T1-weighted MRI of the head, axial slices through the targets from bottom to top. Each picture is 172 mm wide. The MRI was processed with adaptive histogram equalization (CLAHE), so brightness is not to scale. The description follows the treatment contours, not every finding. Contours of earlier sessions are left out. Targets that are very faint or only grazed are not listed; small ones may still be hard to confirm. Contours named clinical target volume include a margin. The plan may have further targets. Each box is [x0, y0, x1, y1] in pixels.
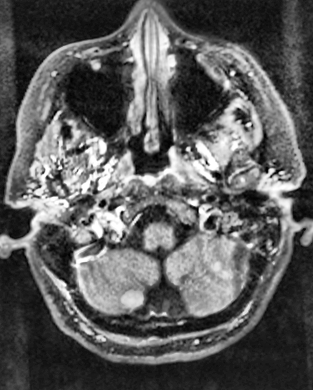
A metastasis in the right cerebellar hemisphere, 13 x 10 mm: box [121, 290, 144, 308]. A metastasis in the left cerebellar hemisphere measures 4 mm; position: box [211, 264, 218, 270].
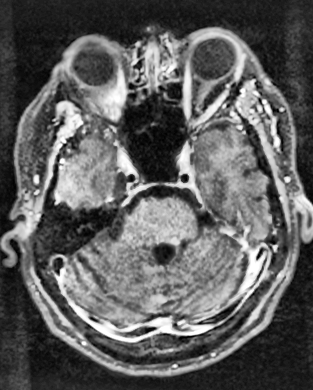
A metastasis in the cerebellar vermis measures 9 x 7 mm; position: box [151, 294, 167, 307].
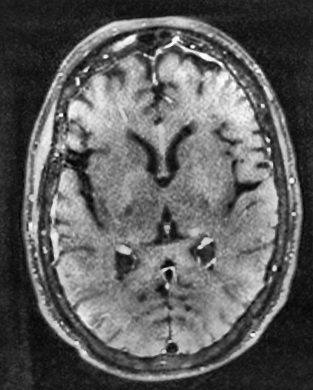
A metastasis in the left thalamus measures 4 mm.
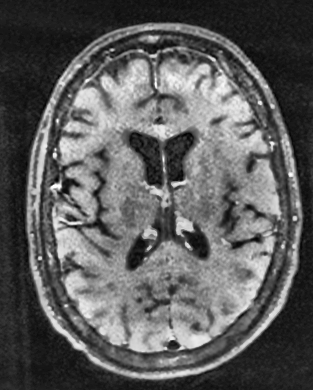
A metastasis in the left occipital lobe measures 13 x 7 mm; position: box [186, 335, 209, 349].
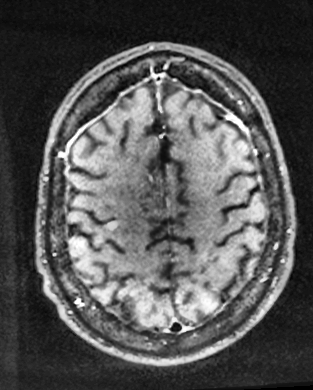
A metastasis in the right precentral gyrus, 6 mm: box [107, 223, 117, 232].
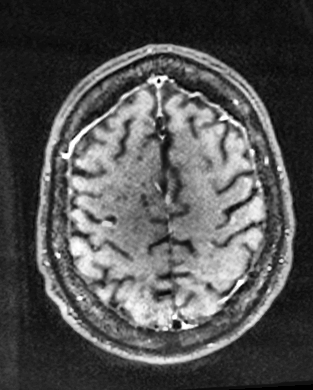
A metastasis in the right precentral gyrus measures 5 mm; position: box [102, 221, 110, 227].
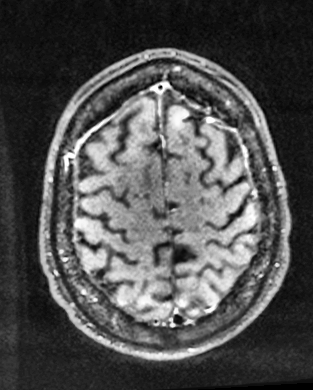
In the left superior frontal lobe, a metastasis of 11 x 8 mm.
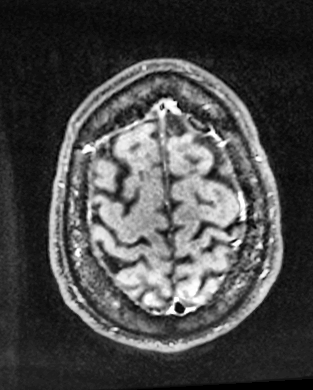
There is a metastasis in the left parietal lobe, 10 x 7 mm.
Findings: The largest target shown is the metastasis in the right cerebellar hemisphere, 0.62 mL.